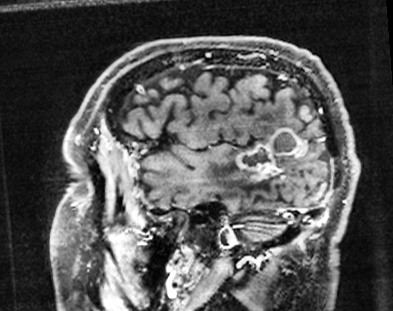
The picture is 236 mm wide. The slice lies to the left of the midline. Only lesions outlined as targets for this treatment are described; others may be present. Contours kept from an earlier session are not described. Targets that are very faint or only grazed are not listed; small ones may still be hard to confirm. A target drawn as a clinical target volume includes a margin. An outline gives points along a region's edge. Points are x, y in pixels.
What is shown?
T1-weighted brain MRI for radiotherapy planning; sagittal slice.
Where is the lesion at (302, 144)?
A metastasis in the left parietal lobe measures 11 x 8 mm.